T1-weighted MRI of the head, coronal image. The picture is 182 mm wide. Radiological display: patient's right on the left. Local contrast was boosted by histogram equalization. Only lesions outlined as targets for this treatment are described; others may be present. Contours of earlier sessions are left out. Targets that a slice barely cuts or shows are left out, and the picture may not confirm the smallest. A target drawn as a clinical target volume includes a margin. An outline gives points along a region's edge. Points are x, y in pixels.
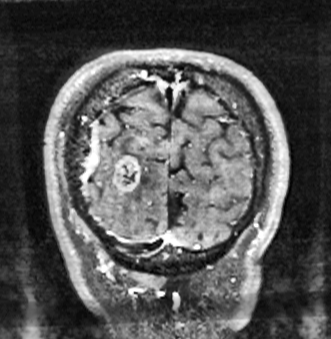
Findings: A metastasis in the right parieto-occipital region, 21 x 16 mm: outline 124,155 134,157 141,166 140,180 133,191 120,192 111,182 111,176 114,163.
Impression: Metastasis in the right parieto-occipital region.